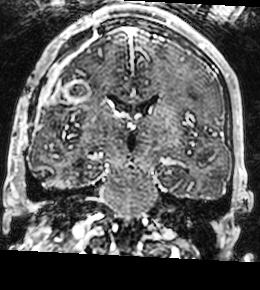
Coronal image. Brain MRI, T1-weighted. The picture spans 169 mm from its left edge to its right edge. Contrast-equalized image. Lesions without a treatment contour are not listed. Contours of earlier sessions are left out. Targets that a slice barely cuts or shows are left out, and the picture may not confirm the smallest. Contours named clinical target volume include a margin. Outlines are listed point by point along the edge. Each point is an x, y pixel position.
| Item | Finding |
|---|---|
| Target | tumor in the right frontoparietal region, 48 x 29 mm, outline 71,70 85,70 92,77 97,76 98,100 92,107 75,110 61,122 42,125 38,122 39,103 57,87 59,76 |
| Brainstem | outline 109,153 128,153 129,164 132,164 131,153 149,154 155,202 145,216 143,227 136,233 123,233 114,213 103,205 |